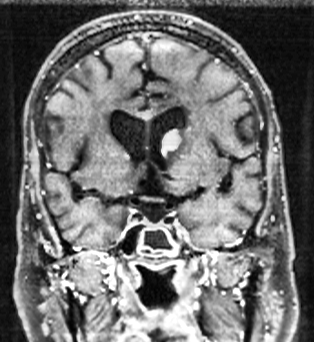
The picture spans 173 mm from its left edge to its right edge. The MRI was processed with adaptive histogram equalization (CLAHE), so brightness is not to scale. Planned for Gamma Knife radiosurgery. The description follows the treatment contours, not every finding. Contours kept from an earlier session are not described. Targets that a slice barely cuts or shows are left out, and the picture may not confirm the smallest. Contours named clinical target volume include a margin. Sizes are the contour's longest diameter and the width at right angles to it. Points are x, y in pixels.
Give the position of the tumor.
There is a tumor in or next to the ventricles, 17 x 10 mm, at (170, 141).
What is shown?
T1-weighted MRI of the head; coronal slice.